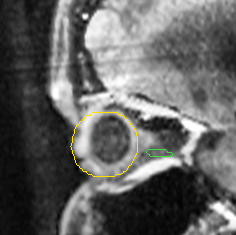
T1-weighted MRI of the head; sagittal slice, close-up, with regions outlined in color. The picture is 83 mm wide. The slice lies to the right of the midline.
- Green: the right optic nerve.
- Yellow: the right eye.